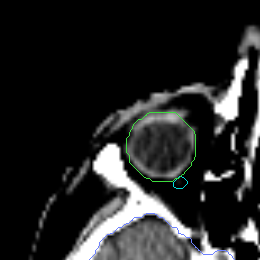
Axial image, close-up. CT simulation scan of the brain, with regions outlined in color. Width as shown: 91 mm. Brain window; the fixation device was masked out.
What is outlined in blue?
The brain.
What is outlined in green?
The right eye.
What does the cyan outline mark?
The right optic nerve.